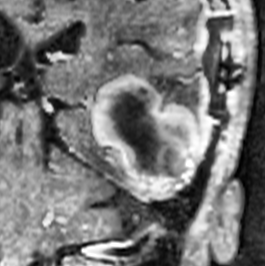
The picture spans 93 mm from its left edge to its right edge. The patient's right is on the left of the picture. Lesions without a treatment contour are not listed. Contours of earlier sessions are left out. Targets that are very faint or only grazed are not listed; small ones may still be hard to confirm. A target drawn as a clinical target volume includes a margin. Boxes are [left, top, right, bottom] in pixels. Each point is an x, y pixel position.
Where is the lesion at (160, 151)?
A clinical target volume in the left temporal lobe measures 48 x 42 mm.
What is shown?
T1-weighted brain MRI for radiotherapy planning, coronal image, close-up.